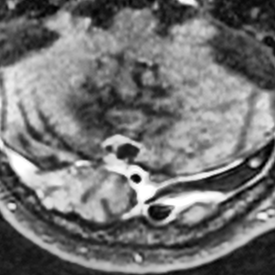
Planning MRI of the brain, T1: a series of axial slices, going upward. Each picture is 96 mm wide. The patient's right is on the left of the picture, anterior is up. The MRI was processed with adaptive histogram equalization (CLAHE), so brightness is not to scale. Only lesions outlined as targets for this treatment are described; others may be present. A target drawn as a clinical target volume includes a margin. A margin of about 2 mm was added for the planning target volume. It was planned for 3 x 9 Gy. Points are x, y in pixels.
Axial: 13 mm across and 13 mm from front to back.
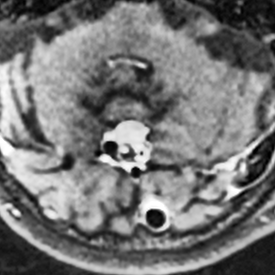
Axial: 17 mm across and 18 mm from front to back, (126, 153).
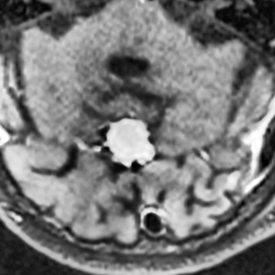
Axial: 20 mm across and 18 mm from front to back, (125, 147).
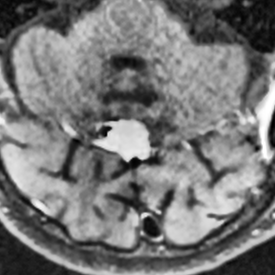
Axial: 22 mm across and 16 mm from front to back, (127, 143).
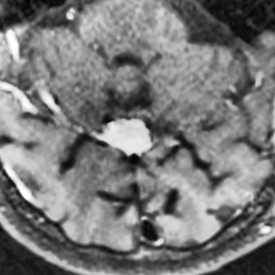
Axial: 19 mm across and 14 mm from front to back, (129, 141).
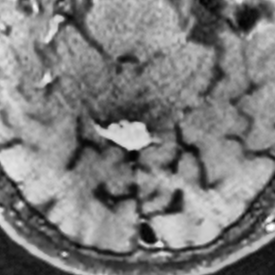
Axial: 18 mm across and 13 mm from front to back, (132, 139).
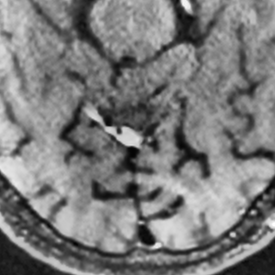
Axial: 14 mm across and 8 mm from front to back, (131, 141).
Target: a metastasis in the cerebellum, 22 x 21 x 28 mm (transverse, anteroposterior, craniocaudal), 4.0 mL.